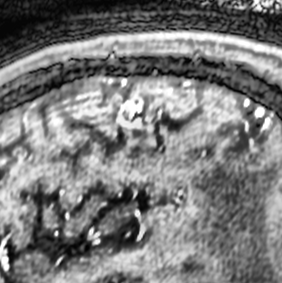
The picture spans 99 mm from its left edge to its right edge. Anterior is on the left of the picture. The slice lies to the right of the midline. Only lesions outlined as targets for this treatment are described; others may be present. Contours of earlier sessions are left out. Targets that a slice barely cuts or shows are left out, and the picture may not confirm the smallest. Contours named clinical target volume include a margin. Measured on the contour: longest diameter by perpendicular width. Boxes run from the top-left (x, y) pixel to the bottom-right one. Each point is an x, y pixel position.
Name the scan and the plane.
T1-weighted MRI of the head, sagittal image, close-up.
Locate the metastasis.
A metastasis in the right frontal lobe, 13 x 10 mm: box (117, 94) to (144, 128).